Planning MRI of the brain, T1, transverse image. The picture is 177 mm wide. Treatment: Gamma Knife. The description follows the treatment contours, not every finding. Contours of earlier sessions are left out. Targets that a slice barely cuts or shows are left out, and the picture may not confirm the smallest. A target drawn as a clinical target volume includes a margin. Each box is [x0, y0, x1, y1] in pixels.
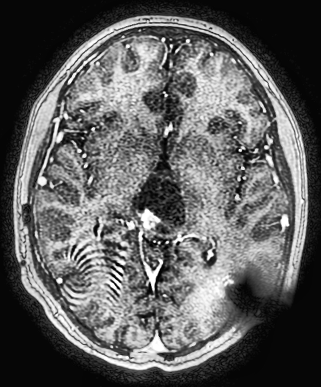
Findings: A tumor on the right measures 14 x 12 mm; position: box [139, 208, 161, 233].
Impression: Tumor on the right.